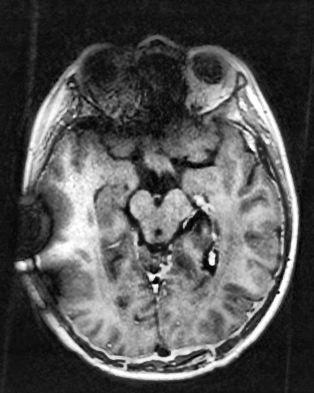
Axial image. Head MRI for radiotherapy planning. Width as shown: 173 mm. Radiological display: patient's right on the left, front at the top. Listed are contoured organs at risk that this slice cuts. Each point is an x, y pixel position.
Position of the brainstem: (170, 214). The optic chiasm is at (154, 160).